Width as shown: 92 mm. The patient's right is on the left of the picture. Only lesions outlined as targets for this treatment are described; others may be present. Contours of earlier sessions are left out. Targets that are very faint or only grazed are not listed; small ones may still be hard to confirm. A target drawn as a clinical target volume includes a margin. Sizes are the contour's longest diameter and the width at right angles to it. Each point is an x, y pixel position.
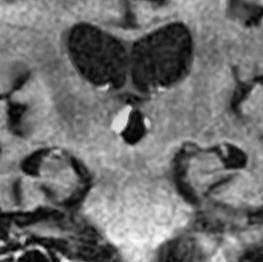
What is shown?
Head MRI for radiotherapy planning; coronal slice, close-up.
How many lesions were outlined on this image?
Two.
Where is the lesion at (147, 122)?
There is a tumor on the left, 3 mm.
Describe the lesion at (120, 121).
A tumor of 11 x 6 mm lies in or next to the ventricles.